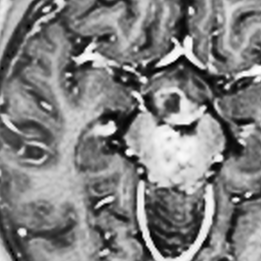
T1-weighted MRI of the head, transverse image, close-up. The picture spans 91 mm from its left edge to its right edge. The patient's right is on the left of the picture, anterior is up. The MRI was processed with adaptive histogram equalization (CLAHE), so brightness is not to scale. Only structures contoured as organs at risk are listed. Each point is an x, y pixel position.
Findings: The left optic tract is at (202, 86). Position of the brainstem: (211, 144). Position of the right optic tract: (159, 82).